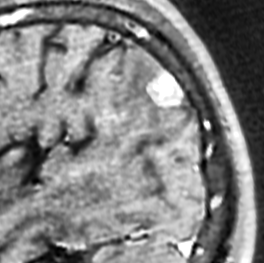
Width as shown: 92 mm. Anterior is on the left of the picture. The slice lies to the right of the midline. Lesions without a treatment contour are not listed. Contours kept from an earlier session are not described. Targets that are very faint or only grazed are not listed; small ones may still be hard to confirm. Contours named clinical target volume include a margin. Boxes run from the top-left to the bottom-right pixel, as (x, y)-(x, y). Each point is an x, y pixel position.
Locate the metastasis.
There is a metastasis in the right parietal lobe, 14 x 12 mm, at box (148, 76)-(184, 116).
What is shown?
Planning MRI of the brain, T1; sagittal slice, close-up.